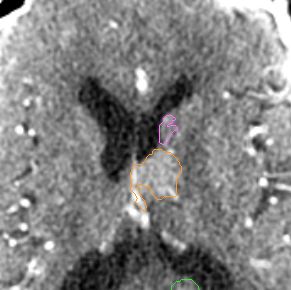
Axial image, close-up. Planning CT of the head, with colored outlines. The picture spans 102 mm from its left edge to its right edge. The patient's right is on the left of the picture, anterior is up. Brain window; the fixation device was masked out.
{"orange": "the gross tumor volume (GTV) of a tumor in or next to the ventricles", "green": "the gross tumor volume (GTV) of a tumor in or next to the ventricles", "magenta": "the gross tumor volume (GTV) of a tumor in or next to the ventricles"}